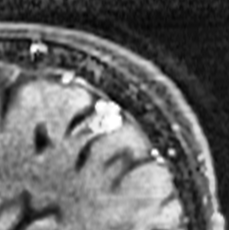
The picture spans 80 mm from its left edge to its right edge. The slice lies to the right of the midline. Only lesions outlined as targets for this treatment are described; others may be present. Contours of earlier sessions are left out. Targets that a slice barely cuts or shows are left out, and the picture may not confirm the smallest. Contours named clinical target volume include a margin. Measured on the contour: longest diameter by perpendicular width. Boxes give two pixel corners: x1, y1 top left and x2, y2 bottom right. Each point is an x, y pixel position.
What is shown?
Planning MRI of the brain, T1, sagittal image, close-up.
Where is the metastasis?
A metastasis in the right postcentral gyrus, 13 mm: box x1=87 y1=100 x2=121 y2=130.